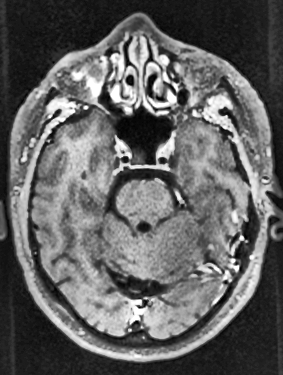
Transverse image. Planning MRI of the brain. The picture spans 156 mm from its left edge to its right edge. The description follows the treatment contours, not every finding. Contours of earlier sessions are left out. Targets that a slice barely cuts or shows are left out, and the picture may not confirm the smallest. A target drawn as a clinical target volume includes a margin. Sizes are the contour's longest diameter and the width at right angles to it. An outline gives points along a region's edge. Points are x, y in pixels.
A metastasis on the left measures 4 mm; position: outline 210,244 214,245 213,249 208,249 207,248. The brainstem is at outline 130,180 165,183 173,196 173,216 133,228 117,212 117,191.